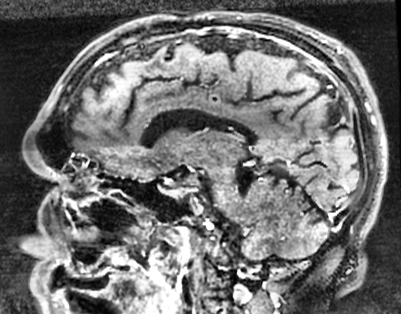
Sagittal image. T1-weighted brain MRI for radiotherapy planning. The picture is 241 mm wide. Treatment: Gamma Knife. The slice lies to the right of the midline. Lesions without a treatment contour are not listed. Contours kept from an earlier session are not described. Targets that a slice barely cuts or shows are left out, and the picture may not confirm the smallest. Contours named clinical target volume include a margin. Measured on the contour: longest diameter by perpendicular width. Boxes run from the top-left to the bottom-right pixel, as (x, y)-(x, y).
There is a metastasis on the right, 8 x 7 mm. Right optic tract: box (188, 166)-(195, 171). Right optic nerve: box (152, 178)-(163, 183). Brainstem: box (198, 160)-(257, 225).